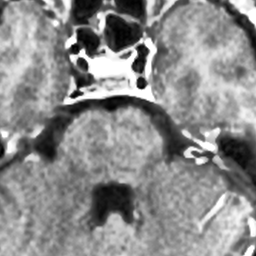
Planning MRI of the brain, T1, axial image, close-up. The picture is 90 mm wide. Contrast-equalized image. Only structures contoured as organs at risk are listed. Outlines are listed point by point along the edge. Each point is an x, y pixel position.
- Brainstem: outline 102,107 135,107 151,116 167,150 165,168 138,182 84,185 66,176 54,159 65,124 83,109.